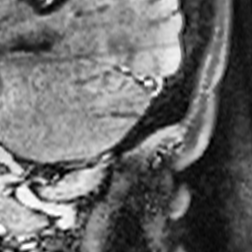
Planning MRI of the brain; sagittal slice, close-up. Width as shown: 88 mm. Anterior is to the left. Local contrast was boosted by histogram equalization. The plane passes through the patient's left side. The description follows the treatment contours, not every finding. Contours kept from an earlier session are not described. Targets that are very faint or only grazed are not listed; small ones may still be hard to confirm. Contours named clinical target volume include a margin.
A metastasis in the left cerebellar hemisphere measures 2 mm.